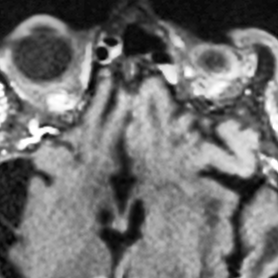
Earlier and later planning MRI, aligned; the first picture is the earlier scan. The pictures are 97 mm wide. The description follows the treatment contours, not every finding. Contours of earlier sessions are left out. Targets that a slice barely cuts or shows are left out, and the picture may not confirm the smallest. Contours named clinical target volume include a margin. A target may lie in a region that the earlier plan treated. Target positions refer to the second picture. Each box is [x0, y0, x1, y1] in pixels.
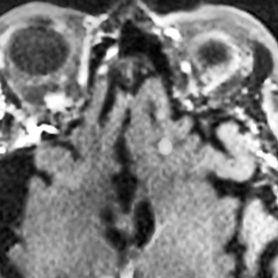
Findings: On the later scan a metastasis in the left frontal lobe was outlined as a new target, 6 mm, position box [160, 139, 171, 153]; the earlier plan had no target here.